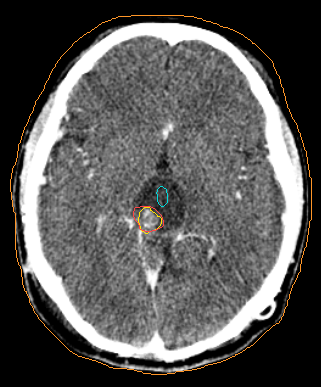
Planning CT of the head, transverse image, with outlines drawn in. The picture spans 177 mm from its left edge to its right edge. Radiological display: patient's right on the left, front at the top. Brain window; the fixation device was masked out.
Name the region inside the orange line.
The external contour of the head.
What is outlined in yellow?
The gross tumor volume (GTV) of a tumor on the right.
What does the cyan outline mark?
The contour of a tumor in or next to the ventricles, which the earlier plan also has.
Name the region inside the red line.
The solid part of the tumor, outlined for re-treatment.